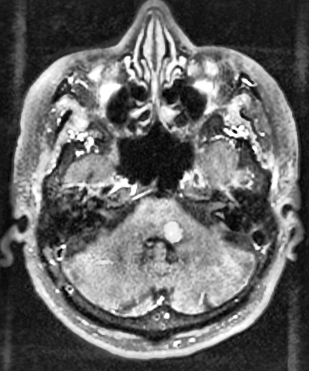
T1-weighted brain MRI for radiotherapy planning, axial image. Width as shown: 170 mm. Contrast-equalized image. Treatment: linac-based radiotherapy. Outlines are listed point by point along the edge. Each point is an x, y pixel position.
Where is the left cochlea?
outline 223,196 228,198 229,204 220,201
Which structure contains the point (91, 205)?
The right cochlea.
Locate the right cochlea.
outline 89,201 97,201 97,207 92,211 87,208 87,203